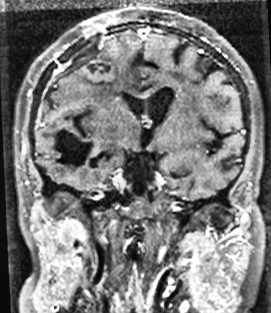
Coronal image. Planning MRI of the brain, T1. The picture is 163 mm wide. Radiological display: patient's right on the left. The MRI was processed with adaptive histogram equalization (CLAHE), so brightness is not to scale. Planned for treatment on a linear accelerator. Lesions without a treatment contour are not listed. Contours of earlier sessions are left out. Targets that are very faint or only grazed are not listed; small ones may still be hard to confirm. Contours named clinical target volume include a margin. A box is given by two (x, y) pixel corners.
- A resection cavity of 42 x 30 mm lies in the right frontal region.
- Left optic tract: box (160, 146)-(167, 153).